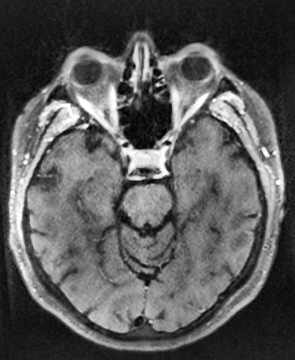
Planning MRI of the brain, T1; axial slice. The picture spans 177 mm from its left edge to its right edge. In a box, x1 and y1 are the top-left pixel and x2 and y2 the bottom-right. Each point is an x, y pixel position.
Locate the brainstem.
box x1=121 y1=184 x2=172 y2=225
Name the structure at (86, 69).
The right eye.
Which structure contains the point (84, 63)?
The right lens.
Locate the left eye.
box x1=181 y1=50 x2=213 y2=83